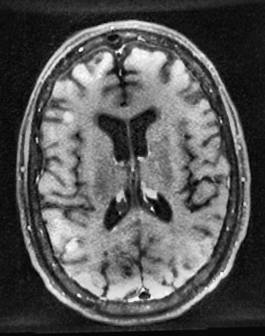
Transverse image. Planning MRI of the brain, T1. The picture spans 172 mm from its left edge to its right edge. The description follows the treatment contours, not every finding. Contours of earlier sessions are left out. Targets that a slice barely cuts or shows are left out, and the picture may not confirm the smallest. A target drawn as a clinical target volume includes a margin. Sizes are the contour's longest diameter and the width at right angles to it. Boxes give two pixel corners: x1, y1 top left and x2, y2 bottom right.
{"target 1": "metastasis in the right frontal lobe, 5 mm, box x1=65 y1=114 x2=72 y2=121", "target 2": "metastasis in the right temporoparietal region, 10 x 8 mm, box x1=66 y1=239 x2=78 y2=252"}